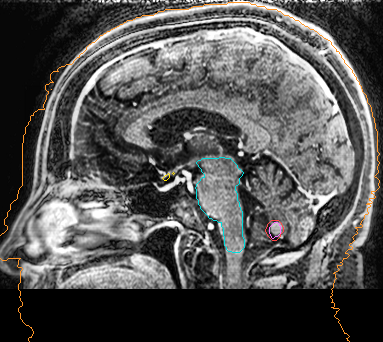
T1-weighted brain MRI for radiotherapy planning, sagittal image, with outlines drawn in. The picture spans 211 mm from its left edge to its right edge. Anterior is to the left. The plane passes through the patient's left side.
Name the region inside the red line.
The planning target volume (PTV).
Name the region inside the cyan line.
The brainstem.
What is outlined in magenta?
The gross tumor volume (GTV) of a metastasis in the left cerebellar hemisphere.
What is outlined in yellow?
The optic chiasm.
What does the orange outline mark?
The external contour of the head.